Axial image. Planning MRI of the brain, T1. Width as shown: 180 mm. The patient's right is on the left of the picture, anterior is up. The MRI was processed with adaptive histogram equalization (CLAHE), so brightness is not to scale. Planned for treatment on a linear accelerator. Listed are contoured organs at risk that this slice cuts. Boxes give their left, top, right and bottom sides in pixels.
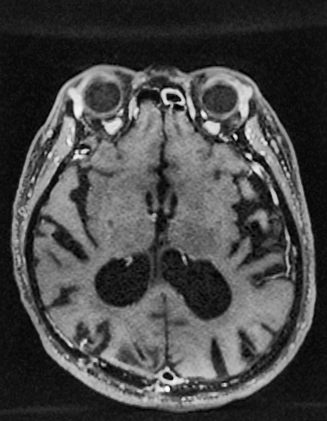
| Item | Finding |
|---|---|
| Left eye | box left=200, top=77, right=243, bottom=119 |
| Right eye | box left=81, top=77, right=121, bottom=115 |